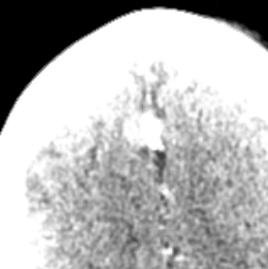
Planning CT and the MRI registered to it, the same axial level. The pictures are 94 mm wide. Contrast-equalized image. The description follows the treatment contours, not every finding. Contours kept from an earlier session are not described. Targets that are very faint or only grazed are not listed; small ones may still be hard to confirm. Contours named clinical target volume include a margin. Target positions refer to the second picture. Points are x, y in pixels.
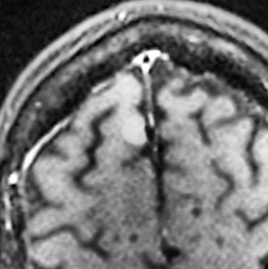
There is a metastasis in the right frontal lobe, 13 x 9 mm, at (134, 128).